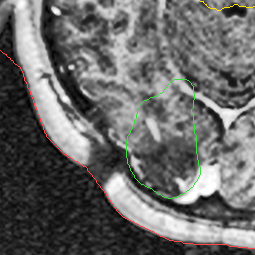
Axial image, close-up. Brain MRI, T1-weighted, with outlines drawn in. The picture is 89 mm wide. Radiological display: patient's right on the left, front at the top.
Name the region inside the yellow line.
The brainstem.
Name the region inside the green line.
The prescription isodose surface of an earlier Gamma Knife session (15 Gy, 50% line).
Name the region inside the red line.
The external contour of the head.